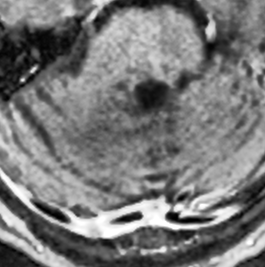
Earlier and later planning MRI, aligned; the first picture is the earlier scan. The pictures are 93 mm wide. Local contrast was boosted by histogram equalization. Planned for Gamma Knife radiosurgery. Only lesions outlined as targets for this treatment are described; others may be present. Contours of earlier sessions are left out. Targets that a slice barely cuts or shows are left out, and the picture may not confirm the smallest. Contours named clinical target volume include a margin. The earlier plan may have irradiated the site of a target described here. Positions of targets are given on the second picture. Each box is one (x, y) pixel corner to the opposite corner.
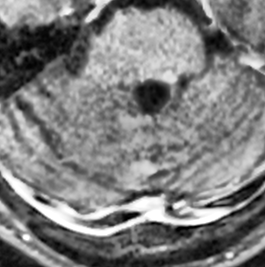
Findings: New target on the later scan: a metastasis in the cerebellar vermis, 9 x 7 mm, position box (132, 161) to (157, 180). The earlier plan had no target at this site.